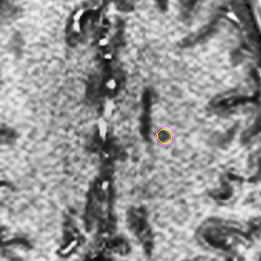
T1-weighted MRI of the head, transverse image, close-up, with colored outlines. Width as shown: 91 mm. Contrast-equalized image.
- Magenta: the prescription isodose surface of an earlier Gamma Knife session (18 Gy, 50% line).
- Yellow: the contour of a metastasis on the left, treated in an earlier session.